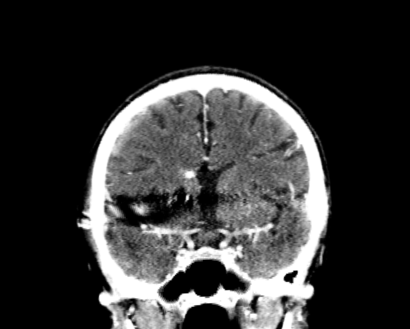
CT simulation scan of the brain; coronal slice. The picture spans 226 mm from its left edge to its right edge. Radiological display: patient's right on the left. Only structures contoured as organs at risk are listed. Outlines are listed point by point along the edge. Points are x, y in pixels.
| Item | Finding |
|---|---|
| Optic chiasm | outline (212, 233) (219, 234) (222, 241) (210, 240) (194, 242) (194, 237) (197, 235) (208, 235) |